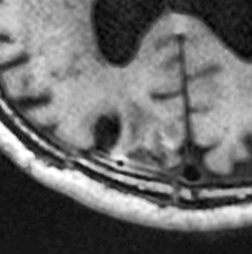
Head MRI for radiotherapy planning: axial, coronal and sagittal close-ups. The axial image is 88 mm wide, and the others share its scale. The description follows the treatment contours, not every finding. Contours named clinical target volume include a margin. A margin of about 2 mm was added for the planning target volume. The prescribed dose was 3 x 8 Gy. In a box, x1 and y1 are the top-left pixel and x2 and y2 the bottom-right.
Axial: 18 mm across and 16 mm from front to back, box x1=131 y1=124 x2=182 y2=169.
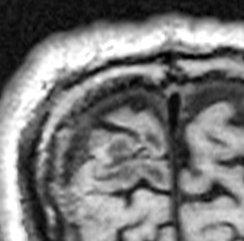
Coronal: 18 mm wide and 13 mm high, box x1=114 y1=133 x2=167 y2=171.
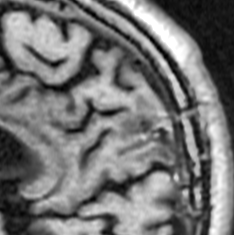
Sagittal: 17 mm from front to back and 13 mm high, box x1=126 y1=116 x2=174 y2=154.
{"target": "metastasis in the right parieto-occipital region, 19 x 17 x 13 mm, 1.7 mL"}